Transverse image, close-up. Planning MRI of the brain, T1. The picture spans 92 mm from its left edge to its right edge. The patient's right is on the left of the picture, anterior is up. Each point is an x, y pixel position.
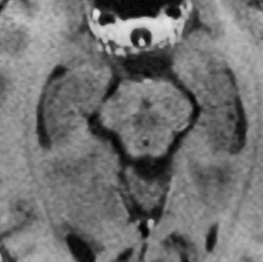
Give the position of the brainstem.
(146, 112)